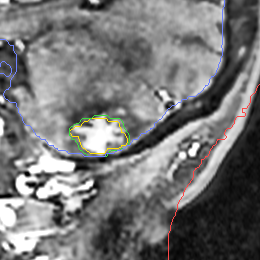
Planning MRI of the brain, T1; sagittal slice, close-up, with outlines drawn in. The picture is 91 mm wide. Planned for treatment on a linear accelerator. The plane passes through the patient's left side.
- Yellow: the gross tumor volume (GTV) of a metastasis in the left cerebellar hemisphere.
- Green: the planning target volume (PTV).
- Red: the external contour of the head.
- Blue: the brain.